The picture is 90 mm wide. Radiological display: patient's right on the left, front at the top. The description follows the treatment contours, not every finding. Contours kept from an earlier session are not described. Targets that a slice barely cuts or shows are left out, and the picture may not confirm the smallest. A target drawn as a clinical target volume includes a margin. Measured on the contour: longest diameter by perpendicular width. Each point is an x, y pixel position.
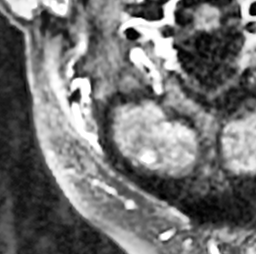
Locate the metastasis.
A metastasis in the right cerebellar hemisphere, 10 x 7 mm: (147, 155).
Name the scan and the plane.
Planning MRI of the brain, T1; transverse slice, close-up.